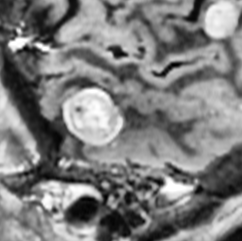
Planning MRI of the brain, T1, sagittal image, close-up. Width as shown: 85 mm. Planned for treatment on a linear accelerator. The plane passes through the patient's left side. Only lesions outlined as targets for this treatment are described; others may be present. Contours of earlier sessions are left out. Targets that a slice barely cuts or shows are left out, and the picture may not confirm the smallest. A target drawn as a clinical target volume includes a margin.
Findings: A metastasis in the left temporal lobe measures 23 x 19 mm.
Impression: Metastasis in the left temporal lobe.